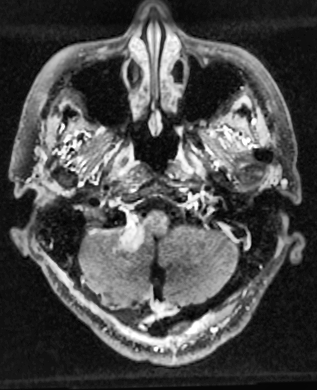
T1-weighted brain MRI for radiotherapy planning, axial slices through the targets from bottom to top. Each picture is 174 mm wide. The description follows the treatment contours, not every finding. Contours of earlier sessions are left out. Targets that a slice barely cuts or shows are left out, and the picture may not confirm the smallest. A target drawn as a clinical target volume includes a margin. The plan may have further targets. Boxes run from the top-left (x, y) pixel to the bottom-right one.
A resection cavity in the right posterior fossa measures 22 x 14 mm; position: box (120, 213) to (146, 252).
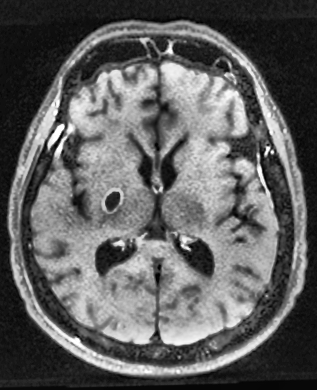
There is a metastasis in the right thalamus, 17 x 12 mm, at box (102, 186) to (124, 215).
Largest target on these slices: surgical cavity in the right posterior fossa, 2.1 mL.